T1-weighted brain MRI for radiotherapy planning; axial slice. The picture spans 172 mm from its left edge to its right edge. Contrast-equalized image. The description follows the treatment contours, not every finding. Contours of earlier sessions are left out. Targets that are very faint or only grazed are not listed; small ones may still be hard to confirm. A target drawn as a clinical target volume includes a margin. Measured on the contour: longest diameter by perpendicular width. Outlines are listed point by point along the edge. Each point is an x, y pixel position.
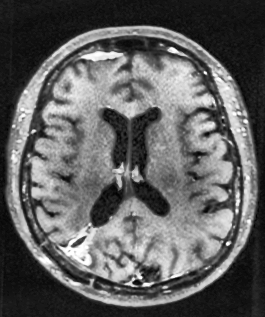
There is a metastasis in the right frontal lobe, 27 x 6 mm, at outline 94,52 124,52 124,55 121,57 109,57 104,60 86,59 83,56 90,55.